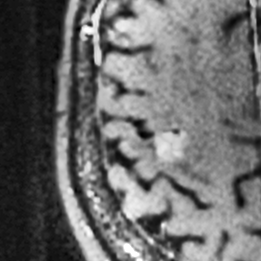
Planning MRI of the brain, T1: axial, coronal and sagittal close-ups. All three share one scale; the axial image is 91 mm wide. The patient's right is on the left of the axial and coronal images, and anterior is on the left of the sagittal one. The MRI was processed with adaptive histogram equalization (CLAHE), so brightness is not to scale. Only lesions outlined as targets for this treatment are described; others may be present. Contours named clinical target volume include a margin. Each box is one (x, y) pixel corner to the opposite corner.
Axial: 11 mm across and 12 mm from front to back.
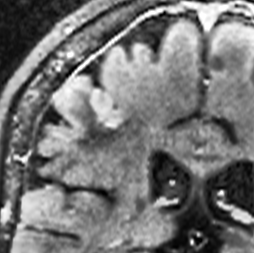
Coronal: 13 mm wide and 9 mm high (largest piece), box (89, 91) to (110, 100); box (89, 102) to (125, 128).
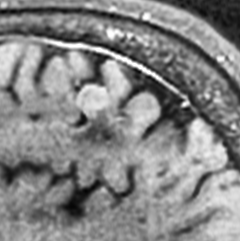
Sagittal: 12 mm from front to back and 7 mm high (largest piece), box (80, 98) to (114, 117); box (82, 87) to (109, 96).
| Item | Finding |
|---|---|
| Target | metastasis in the right precentral gyrus, 14 x 12 x 13 mm, 0.71 mL |